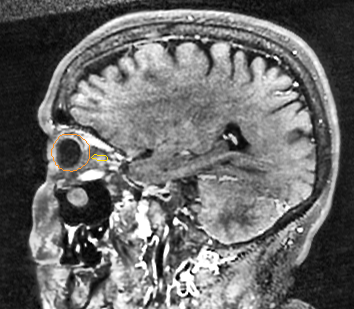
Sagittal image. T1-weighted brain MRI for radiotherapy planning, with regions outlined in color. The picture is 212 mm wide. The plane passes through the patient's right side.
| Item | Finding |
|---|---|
| Orange | the right eye |
| Yellow | the right optic nerve |